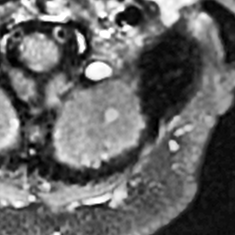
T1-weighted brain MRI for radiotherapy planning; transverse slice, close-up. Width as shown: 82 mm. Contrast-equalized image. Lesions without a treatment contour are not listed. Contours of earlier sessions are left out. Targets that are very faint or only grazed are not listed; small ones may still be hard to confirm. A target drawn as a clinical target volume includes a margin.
- A metastasis of 7 x 5 mm lies in the left cerebellar hemisphere.